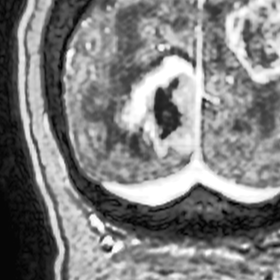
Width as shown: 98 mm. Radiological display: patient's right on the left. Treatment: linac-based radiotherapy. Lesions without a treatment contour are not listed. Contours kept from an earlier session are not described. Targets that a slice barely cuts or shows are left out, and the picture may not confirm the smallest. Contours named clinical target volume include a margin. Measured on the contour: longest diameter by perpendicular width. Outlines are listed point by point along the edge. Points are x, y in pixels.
Coronal image, close-up. T1-weighted brain MRI for radiotherapy planning. A metastasis in the right parieto-occipital region measures 37 x 30 mm; position: outline 168,55 204,72 202,141 193,154 158,160 146,139 125,128 118,105.